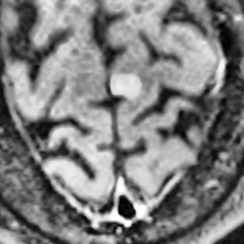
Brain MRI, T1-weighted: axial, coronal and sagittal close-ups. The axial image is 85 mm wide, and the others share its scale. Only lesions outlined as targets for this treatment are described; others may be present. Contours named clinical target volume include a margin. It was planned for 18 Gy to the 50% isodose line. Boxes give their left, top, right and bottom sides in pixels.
Axial: 11 mm across and 9 mm from front to back, box left=111, top=74, right=143, bottom=100.
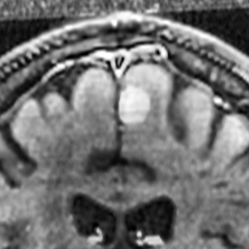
Coronal: 12 mm wide and 13 mm high, box left=118, top=85, right=152, bottom=122.
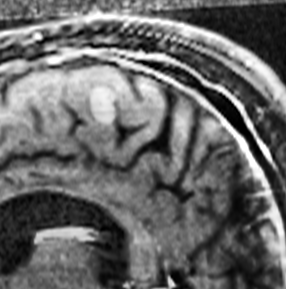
Sagittal: 9 mm from front to back and 13 mm high.
Target: a metastasis in the left frontoparietal region, 12 x 9 x 13 mm (transverse, anteroposterior, craniocaudal), 0.80 mL.